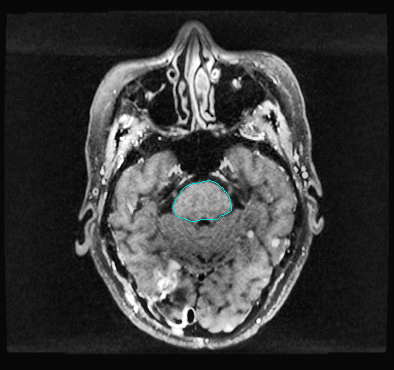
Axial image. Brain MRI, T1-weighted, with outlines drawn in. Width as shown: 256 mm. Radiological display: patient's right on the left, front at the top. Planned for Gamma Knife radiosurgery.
- Cyan: the brainstem.